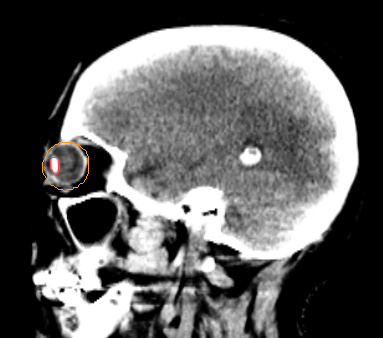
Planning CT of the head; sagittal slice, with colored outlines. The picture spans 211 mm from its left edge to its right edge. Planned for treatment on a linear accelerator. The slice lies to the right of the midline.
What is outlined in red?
The right lens.
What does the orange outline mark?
The right eye.